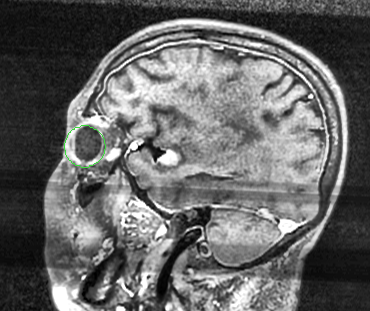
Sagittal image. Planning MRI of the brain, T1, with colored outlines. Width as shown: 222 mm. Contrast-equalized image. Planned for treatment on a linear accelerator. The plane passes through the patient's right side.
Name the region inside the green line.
The right eye.